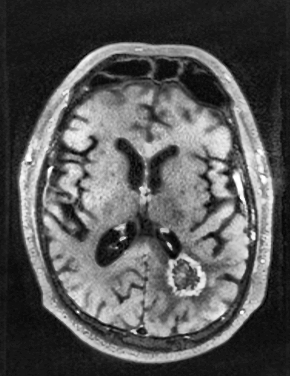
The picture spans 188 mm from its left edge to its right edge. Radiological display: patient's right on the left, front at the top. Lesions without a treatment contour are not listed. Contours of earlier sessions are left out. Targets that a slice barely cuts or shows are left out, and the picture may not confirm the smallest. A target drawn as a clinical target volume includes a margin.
Axial image. T1-weighted brain MRI for radiotherapy planning. A metastasis in the left periventricular region measures 30 x 28 mm.